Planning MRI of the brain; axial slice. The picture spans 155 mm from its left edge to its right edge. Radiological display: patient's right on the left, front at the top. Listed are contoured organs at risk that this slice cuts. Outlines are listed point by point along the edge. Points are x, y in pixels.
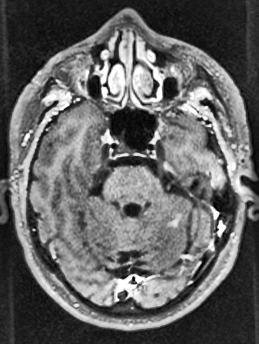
The brainstem is at outline 119,165 143,165 152,170 162,186 160,201 127,206 109,202 104,197 104,184.